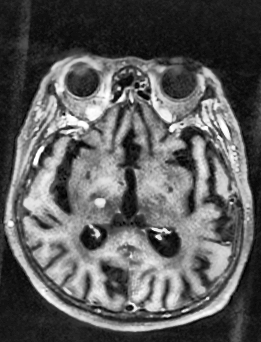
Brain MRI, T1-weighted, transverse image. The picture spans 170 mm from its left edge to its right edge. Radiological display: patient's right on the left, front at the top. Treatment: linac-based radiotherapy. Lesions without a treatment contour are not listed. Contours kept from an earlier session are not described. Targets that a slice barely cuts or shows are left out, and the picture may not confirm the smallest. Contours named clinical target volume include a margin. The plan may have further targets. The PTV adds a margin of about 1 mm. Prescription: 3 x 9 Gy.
In the right internal capsule, a metastasis of 9 x 7 mm.
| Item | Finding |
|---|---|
| Targets | 1 |
| Target | metastasis in the right internal capsule, 9 x 8 x 11 mm, 0.29 mL |